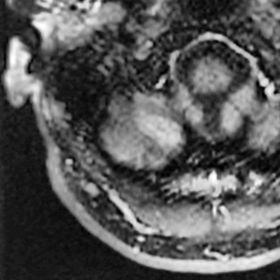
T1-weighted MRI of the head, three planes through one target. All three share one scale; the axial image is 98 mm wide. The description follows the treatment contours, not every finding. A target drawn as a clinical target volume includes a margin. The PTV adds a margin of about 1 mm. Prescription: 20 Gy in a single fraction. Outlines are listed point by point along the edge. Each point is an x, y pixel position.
Axial: 15 mm across and 12 mm from front to back, outline 142,110 162,112 174,119 183,129 182,142 169,145 145,130 139,124 139,113.
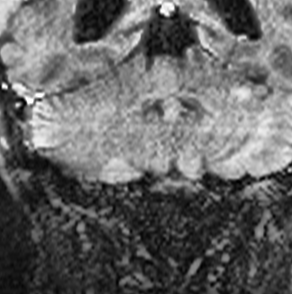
Coronal: 14 mm wide and 9 mm high, outline 116,159 124,159 135,170 138,170 142,178 127,184 118,182 110,184 104,181 101,178 104,168.
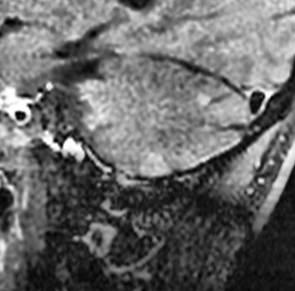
Sagittal: 9 mm from front to back and 9 mm high, outline 148,153 159,153 162,159 162,175 140,179 136,172 136,165 139,159.
Target: a metastasis in the right cerebellar hemisphere, 17 x 13 x 9 mm (transverse, anteroposterior, craniocaudal), 0.69 mL.